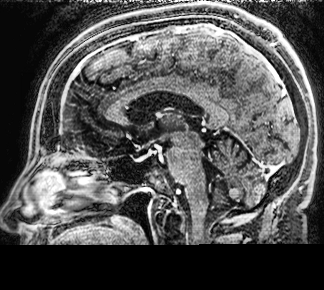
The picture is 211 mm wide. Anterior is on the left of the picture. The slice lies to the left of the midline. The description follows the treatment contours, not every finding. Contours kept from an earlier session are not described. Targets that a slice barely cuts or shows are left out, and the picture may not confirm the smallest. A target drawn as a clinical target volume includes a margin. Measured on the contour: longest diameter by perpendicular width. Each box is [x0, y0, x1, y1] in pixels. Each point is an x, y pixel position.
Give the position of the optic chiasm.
box [138, 148, 143, 152]
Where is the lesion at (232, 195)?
In the left cerebellar hemisphere, a metastasis of 8 x 6 mm.
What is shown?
T1-weighted brain MRI for radiotherapy planning; sagittal slice.
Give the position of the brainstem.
box [166, 133, 206, 214]